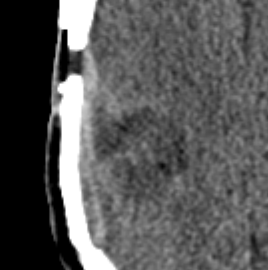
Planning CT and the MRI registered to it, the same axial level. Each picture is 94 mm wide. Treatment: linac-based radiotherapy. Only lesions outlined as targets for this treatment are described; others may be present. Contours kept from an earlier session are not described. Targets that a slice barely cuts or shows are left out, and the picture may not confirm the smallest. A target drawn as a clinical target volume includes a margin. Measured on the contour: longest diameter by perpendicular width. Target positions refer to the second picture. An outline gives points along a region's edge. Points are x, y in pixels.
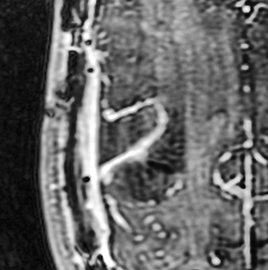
- A tumor in the right frontoparietal region measures 43 x 38 mm; position: outline 138,95 170,95 193,121 191,175 169,207 144,211 113,201 93,160 93,128 101,116.